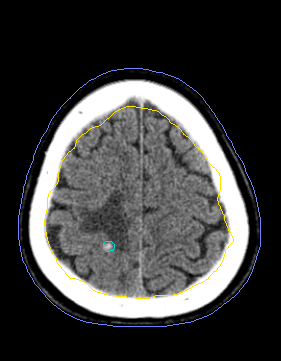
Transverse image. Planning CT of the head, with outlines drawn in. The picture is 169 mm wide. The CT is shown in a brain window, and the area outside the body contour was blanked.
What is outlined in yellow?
The brain.
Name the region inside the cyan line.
The gross tumor volume (GTV) of a metastasis in the right frontoparietal region.
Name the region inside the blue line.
The external contour of the head.